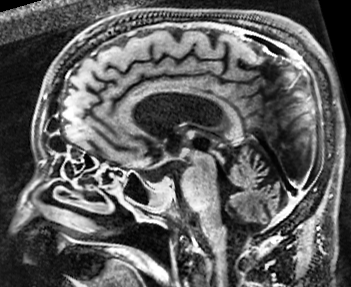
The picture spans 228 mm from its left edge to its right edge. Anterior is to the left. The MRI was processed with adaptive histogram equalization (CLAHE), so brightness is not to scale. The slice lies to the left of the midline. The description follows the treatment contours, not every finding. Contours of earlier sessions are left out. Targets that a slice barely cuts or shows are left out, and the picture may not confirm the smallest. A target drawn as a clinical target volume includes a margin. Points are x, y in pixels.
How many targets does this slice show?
Two.
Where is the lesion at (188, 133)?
There is a tumor in or next to the ventricles, 6 mm.
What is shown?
Head MRI for radiotherapy planning; sagittal slice.
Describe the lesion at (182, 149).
A tumor of 5 mm lies on the left.